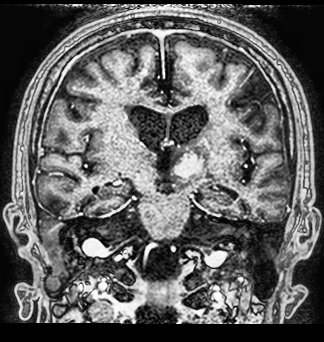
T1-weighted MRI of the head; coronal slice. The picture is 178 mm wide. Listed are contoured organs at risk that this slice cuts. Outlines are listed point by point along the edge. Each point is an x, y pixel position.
Findings: The right hippocampus is at outline (101, 188) (117, 188) (118, 195) (115, 202) (96, 202) (96, 192) (99, 191). Position of the left hippocampus: outline (224, 191) (228, 191) (231, 195) (233, 195) (233, 206) (218, 205) (216, 200).